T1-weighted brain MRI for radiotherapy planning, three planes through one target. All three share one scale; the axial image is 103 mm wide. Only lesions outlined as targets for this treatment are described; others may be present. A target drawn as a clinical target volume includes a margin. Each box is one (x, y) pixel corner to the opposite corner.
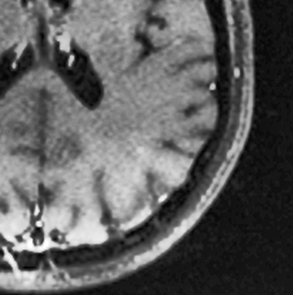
Axial: 2 mm across and 2 mm from front to back.
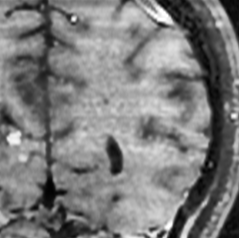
Coronal: 2 mm wide and 2 mm high.
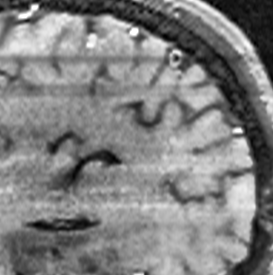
Sagittal: 2 mm from front to back and 2 mm high, box (170, 136) to (177, 142).
- Target: a metastasis in the left parietal lobe, 2 x 2 x 2 mm (transverse, anteroposterior, craniocaudal), 0.008 mL.